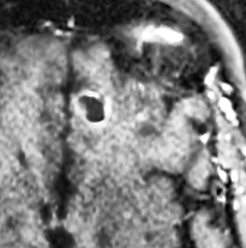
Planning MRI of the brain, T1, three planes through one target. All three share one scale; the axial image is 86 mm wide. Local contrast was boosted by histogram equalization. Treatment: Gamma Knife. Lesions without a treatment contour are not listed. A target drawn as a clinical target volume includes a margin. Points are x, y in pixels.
Axial: 4 mm across and 4 mm from front to back, (143, 117).
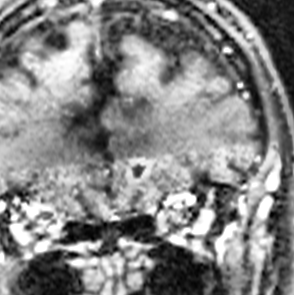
Coronal: 4 mm wide and 3 mm high.
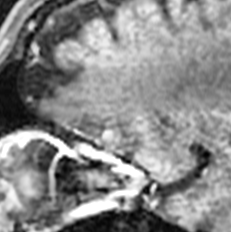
Sagittal: 4 mm from front to back and 3 mm high.
{"target": "metastasis in the left frontal lobe, 4 x 4 x 3 mm, 0.02 mL"}